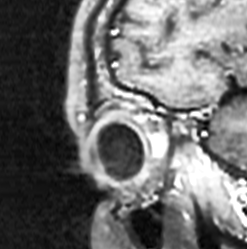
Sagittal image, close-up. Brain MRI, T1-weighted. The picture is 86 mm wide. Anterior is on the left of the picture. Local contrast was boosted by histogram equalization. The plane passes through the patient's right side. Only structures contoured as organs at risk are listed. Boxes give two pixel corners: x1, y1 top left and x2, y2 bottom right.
Right eye: box x1=88 y1=119 x2=153 y2=182.